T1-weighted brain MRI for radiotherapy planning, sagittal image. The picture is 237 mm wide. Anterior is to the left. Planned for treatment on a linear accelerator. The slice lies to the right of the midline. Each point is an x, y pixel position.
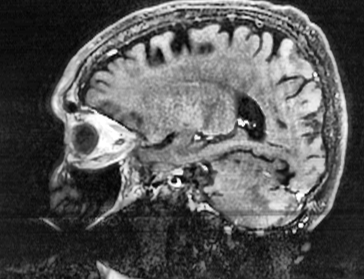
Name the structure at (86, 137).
The right eye.
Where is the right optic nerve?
(119, 142)
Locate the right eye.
(86, 137)